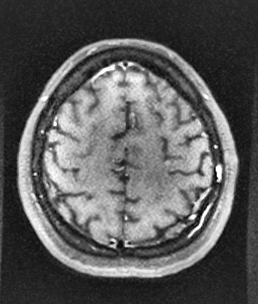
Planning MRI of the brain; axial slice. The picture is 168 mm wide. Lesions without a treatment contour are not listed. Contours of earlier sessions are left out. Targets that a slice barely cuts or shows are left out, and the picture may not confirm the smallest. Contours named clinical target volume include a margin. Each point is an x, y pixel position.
There is a metastasis in the left frontal lobe, 4 mm, at (167, 160).